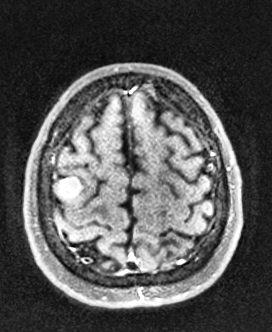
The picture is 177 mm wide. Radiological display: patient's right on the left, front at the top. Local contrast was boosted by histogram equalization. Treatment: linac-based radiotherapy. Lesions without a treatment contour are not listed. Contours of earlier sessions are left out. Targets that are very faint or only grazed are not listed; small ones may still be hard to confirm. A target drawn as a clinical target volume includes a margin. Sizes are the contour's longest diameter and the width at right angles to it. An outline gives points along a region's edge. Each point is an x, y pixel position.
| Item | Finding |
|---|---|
| Study | T1-weighted MRI of the head; axial slice |
| Target | metastasis in the right frontal lobe, 16 x 14 mm, outline 68,178 77,178 82,187 79,196 71,200 64,199 58,194 59,185 63,180 |